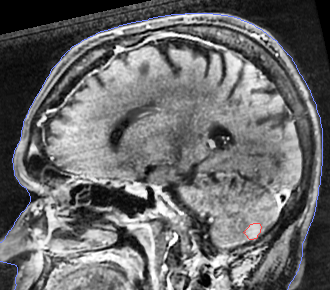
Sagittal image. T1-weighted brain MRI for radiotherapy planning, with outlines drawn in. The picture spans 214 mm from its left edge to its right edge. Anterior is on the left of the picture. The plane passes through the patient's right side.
{"red": "the gross tumor volume (GTV) of a metastasis in the right cerebellar hemisphere", "blue": "the external contour of the head"}